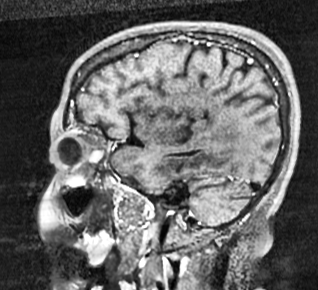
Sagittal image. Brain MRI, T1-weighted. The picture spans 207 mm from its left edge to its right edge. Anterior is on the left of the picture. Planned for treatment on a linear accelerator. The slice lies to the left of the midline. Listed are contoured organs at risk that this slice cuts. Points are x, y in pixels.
- Position of the left eye: (69, 153).